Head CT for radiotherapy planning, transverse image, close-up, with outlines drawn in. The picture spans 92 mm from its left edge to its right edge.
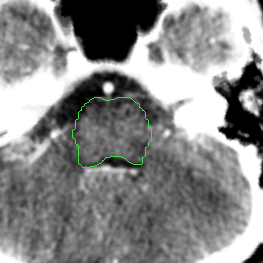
{"green": "the brainstem"}